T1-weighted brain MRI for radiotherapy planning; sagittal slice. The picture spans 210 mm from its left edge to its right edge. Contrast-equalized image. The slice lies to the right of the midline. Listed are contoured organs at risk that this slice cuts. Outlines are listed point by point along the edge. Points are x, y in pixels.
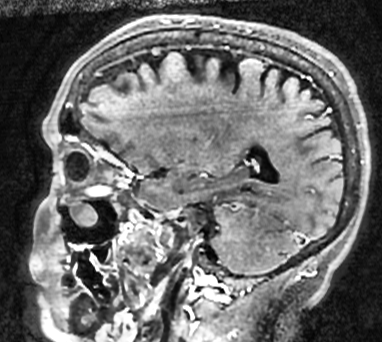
{"right eye": "outline 73,145 87,145 99,158 97,176 84,187 72,187 58,172 58,158", "right optic nerve": "outline 110,168 113,170 115,170 117,175 116,176 110,176 107,174 106,170"}